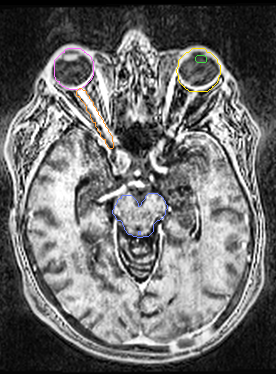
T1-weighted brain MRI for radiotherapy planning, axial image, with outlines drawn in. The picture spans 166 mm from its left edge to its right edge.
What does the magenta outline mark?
The right eye.
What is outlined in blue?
The brainstem.
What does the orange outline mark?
The right optic nerve.
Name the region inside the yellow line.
The left eye.
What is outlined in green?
The left lens.